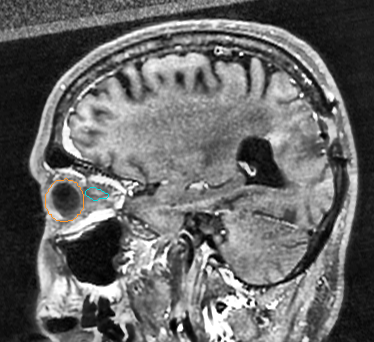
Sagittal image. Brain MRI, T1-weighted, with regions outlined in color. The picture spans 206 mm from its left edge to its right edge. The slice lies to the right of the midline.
- Cyan: the right optic nerve.
- Orange: the right eye.